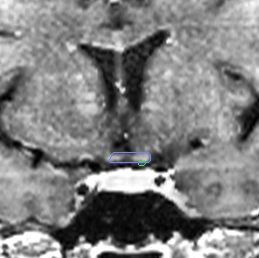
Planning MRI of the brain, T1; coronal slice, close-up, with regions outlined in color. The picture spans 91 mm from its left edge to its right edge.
{"green": "the left optic nerve", "blue": "the optic chiasm"}